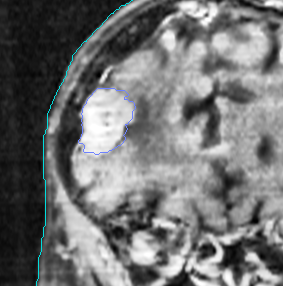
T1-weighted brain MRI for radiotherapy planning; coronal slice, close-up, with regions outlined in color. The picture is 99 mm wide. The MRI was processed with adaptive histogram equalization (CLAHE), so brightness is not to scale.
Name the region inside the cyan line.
The external contour of the head.
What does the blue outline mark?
The gross tumor volume (GTV) of a metastasis in the right frontal lobe.